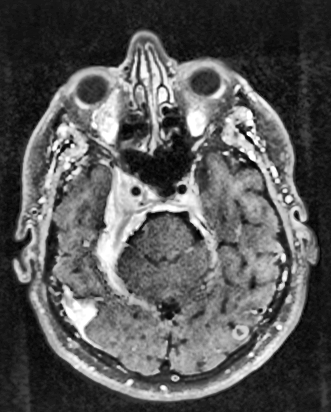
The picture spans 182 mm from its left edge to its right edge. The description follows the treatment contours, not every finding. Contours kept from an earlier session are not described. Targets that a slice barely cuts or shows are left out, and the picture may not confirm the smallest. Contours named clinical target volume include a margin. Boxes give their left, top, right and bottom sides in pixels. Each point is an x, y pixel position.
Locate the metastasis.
There is a metastasis on the left, 10 x 9 mm, at box left=232, top=325, right=248, bottom=341.
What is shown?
T1-weighted MRI of the head; axial slice.